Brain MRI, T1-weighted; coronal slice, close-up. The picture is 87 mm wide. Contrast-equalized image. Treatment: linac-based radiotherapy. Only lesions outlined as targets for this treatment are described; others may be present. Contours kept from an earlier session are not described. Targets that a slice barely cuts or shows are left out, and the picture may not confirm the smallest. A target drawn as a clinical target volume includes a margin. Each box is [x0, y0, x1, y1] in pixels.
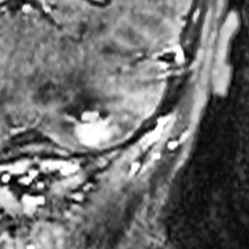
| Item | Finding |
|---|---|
| Target | metastasis in the left cerebellar hemisphere, 15 x 14 mm, box [74, 113, 115, 148] |